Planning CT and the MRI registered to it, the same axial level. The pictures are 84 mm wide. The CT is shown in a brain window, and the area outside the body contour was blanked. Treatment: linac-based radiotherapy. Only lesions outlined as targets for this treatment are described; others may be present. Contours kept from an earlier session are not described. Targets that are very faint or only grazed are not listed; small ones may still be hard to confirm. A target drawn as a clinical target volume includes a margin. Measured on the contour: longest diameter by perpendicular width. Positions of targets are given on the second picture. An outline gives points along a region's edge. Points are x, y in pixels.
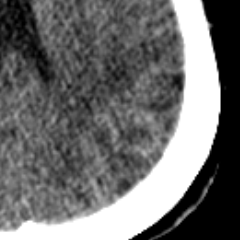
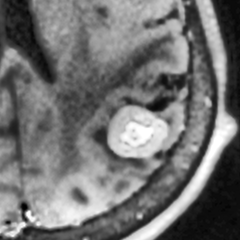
{"target": "metastasis in the left parietal lobe, 22 x 20 mm, outline (126, 106) (148, 110) (169, 125) (169, 139) (148, 158) (121, 156) (108, 143) (112, 121)"}